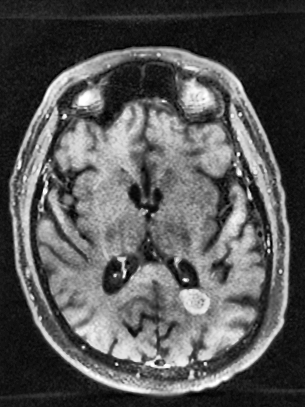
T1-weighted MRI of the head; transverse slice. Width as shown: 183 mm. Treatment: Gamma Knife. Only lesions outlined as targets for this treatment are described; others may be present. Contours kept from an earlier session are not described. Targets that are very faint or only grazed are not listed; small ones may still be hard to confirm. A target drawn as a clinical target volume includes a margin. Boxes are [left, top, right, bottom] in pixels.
A metastasis in the left parietal lobe measures 19 x 14 mm; position: box [181, 290, 210, 315].